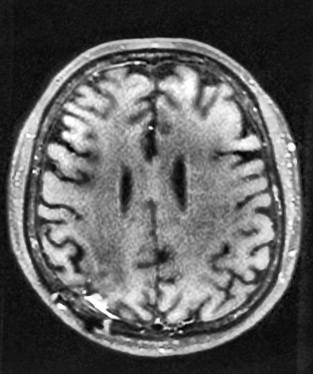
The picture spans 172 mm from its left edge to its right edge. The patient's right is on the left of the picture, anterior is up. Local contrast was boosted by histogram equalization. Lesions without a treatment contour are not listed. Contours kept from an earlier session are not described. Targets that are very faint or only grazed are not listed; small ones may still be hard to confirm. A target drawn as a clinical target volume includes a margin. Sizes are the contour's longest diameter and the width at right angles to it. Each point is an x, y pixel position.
Transverse image. T1-weighted brain MRI for radiotherapy planning. There is a metastasis in the right parietal lobe, 8 x 6 mm, at (96, 296).